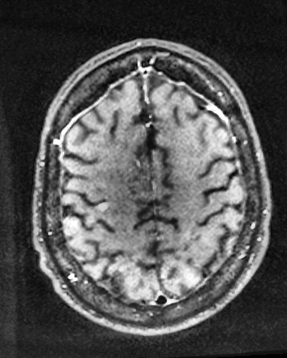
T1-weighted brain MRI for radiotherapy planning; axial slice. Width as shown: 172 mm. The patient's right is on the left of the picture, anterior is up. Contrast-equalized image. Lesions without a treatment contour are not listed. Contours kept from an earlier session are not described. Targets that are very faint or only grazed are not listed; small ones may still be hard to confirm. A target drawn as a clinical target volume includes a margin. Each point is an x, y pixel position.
{"target": "metastasis in the right precentral gyrus, 6 mm, (102, 207)"}